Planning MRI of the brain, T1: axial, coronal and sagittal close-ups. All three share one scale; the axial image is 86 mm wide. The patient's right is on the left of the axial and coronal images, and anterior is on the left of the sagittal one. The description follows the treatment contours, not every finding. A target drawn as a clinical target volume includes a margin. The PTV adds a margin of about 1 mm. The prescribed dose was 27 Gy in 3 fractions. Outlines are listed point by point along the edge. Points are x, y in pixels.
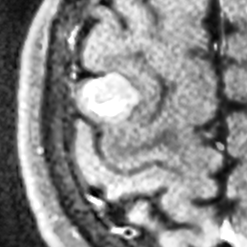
Axial: 21 mm across and 17 mm from front to back.
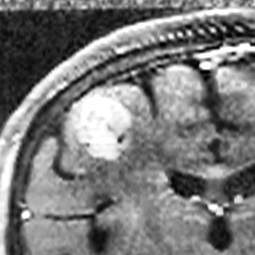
Coronal: 22 mm wide and 23 mm high, outline 97,96 113,99 132,115 131,128 122,135 127,144 124,155 113,162 93,156 90,147 70,132 84,103.
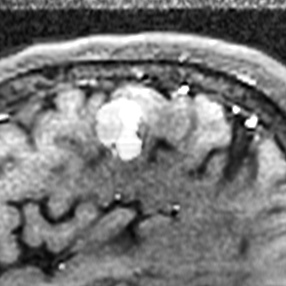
Sagittal: 17 mm from front to back and 22 mm high, outline 120,99 137,102 147,114 138,131 143,139 139,156 127,162 108,156 109,151 101,143 98,130 99,112.
- The metastasis in the right frontal lobe measures 22 mm from side to side, 17 mm from front to back and 23 mm in height, with a volume of 3.3 mL.